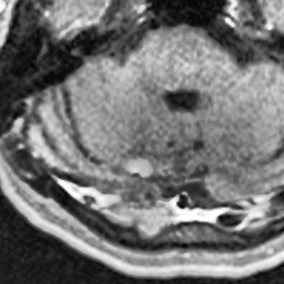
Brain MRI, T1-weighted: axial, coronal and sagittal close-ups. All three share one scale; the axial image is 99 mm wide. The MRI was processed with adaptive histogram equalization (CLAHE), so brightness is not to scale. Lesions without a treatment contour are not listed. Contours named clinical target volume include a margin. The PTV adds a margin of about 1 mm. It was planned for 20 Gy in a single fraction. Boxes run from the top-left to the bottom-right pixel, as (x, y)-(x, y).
Axial: 7 mm across and 6 mm from front to back.
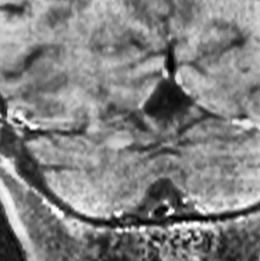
Coronal: 7 mm wide and 6 mm high, box (111, 133)-(131, 150).
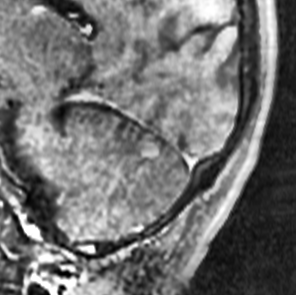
Sagittal: 5 mm from front to back and 5 mm high, box (143, 145)-(158, 159).
Findings: The metastasis in the right cerebellar hemisphere measures 7 mm from side to side, 6 mm from front to back and 6 mm in height, with a volume of 0.11 mL.